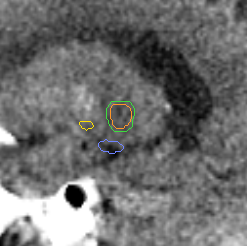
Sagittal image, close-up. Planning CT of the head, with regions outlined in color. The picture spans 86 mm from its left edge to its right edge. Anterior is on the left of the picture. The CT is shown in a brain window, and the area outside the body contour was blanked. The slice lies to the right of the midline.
{"orange": "the gross tumor volume (GTV) of a metastasis in the right internal capsule", "green": "the planning target volume (PTV)", "blue": "the brainstem", "yellow": "the right optic tract"}